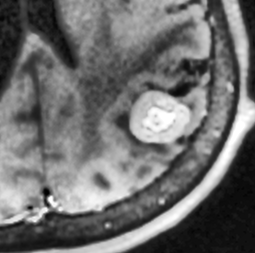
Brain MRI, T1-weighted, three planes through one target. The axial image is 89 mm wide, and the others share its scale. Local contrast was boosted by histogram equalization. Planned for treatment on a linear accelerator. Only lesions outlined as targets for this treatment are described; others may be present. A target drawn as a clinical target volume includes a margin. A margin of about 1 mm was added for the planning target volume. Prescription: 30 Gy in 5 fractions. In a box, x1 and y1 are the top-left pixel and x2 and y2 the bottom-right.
Axial: 21 mm across and 18 mm from front to back, box x1=130 y1=92 x2=191 y2=143.
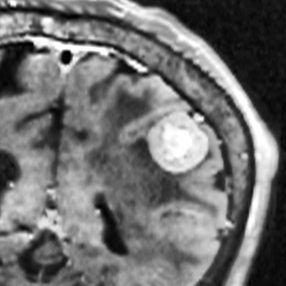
Coronal: 21 mm wide and 22 mm high, box x1=149 y1=112 x2=210 y2=175.
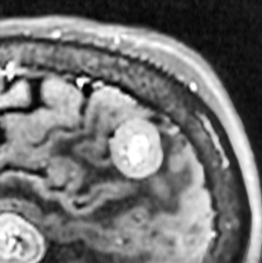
Sagittal: 19 mm from front to back and 22 mm high, box x1=110 y1=117 x2=163 y2=181.
Findings: The metastasis in the left parietal lobe measures 21 mm from side to side, 19 mm from front to back and 22 mm in height, with a volume of 3.8 mL.